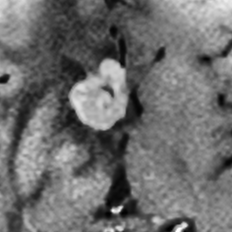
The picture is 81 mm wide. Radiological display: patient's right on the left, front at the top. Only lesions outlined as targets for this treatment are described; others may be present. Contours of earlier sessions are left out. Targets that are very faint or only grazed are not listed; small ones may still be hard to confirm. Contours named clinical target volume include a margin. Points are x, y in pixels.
Axial image, close-up. T1-weighted brain MRI for radiotherapy planning. A metastasis in or next to the ventricles measures 25 x 21 mm; position: (101, 99).